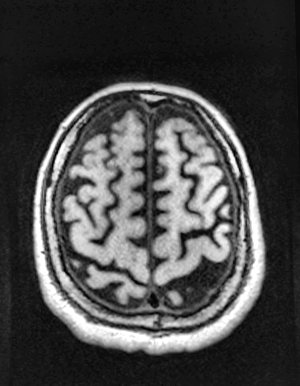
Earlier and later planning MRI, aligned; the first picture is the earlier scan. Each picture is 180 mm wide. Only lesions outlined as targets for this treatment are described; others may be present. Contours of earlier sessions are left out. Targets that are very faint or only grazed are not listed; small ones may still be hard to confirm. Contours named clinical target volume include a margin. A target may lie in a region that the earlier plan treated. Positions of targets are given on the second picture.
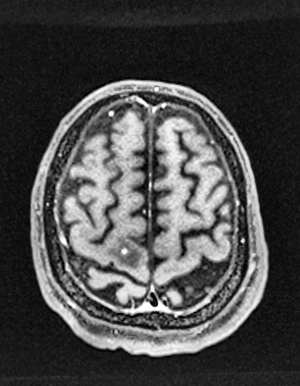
- New target on the later scan: a metastasis in the right frontal lobe, 7 mm. The earlier plan had no target at this site.